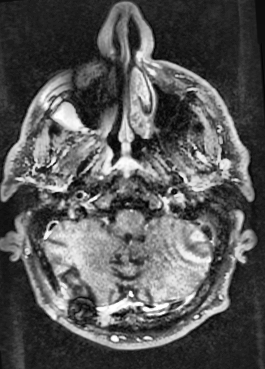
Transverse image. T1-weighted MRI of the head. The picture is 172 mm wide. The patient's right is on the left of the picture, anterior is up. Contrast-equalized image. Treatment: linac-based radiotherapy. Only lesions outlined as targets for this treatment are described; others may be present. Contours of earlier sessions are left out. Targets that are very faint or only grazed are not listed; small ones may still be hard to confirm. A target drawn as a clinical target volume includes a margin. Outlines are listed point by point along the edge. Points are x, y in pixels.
A resection cavity in the right cerebellar hemisphere, 36 x 22 mm: outline 73,263 82,268 96,288 100,300 99,309 95,311 82,309 72,303 63,293 56,275 61,267.